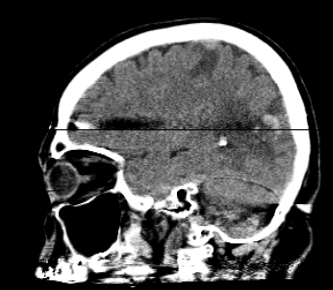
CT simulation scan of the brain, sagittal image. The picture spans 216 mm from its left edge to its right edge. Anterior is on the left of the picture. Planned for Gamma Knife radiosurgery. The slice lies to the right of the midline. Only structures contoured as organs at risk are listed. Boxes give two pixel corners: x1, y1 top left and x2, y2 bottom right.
{"right eye": "box x1=44 y1=166 x2=80 y2=202", "right optic nerve": "box x1=85 y1=175 x2=97 y2=182"}